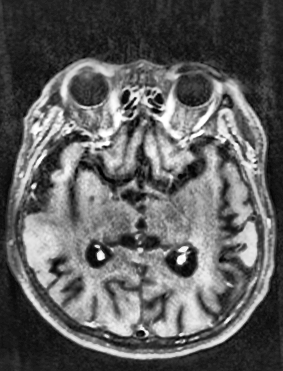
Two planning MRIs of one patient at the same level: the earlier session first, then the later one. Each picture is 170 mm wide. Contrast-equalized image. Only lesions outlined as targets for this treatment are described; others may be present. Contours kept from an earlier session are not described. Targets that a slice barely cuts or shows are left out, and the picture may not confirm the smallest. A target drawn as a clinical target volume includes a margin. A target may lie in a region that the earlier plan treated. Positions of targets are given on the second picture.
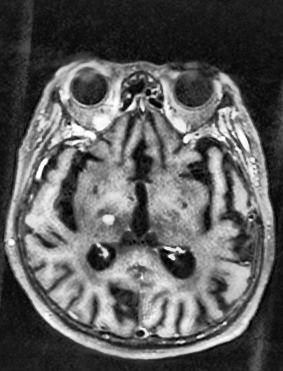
Findings: New target on the later scan: a metastasis in the right internal capsule, 10 x 7 mm. The earlier plan had no target at this site.